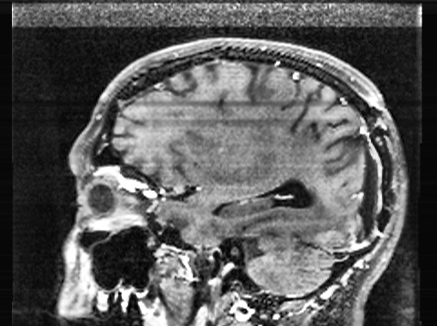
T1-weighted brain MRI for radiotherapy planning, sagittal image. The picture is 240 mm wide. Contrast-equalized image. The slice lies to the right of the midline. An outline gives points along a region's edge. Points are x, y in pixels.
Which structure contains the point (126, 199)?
The right optic nerve.
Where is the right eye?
outline 94,177 107,178 119,193 115,210 104,219 87,217 77,203 82,185
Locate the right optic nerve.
outline 120,196 137,196 141,205 120,202